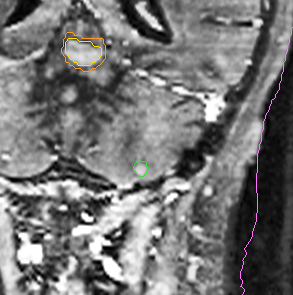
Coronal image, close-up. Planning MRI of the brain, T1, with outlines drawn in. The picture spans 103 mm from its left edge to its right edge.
{"green": "the gross tumor volume (GTV) of a metastasis in the left cerebellar hemisphere", "yellow": "the gross tumor volume (GTV) of a metastasis in the cerebellar vermis", "orange": "the combined planning target volume of several targets", "magenta": "the external contour of the head"}